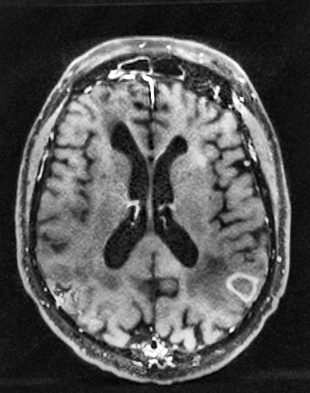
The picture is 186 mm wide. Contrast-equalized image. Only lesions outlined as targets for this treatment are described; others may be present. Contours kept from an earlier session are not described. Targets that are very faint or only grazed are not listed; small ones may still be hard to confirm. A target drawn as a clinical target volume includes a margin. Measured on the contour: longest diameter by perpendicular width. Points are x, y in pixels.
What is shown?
Brain MRI, T1-weighted; axial slice.
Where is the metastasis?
There is a metastasis in the left internal capsule, 6 x 5 mm, at (201, 161).